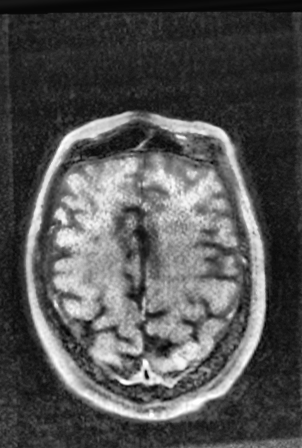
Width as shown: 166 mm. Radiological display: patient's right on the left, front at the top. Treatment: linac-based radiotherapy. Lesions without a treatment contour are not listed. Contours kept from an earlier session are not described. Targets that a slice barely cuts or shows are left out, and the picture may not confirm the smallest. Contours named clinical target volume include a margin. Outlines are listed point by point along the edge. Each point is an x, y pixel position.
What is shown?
Planning MRI of the brain; transverse slice.
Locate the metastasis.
There is a metastasis in the left frontal lobe, 7 mm, at outline (178, 358) (184, 359) (185, 368) (183, 370) (178, 370) (175, 363).